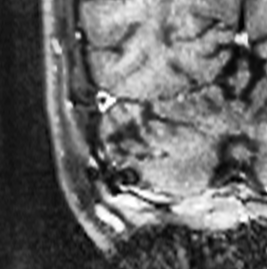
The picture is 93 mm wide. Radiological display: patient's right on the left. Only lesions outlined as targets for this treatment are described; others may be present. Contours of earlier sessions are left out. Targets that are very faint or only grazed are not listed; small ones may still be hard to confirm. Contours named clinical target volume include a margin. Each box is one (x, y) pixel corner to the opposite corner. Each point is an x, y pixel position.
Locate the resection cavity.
There is a resection cavity in the right cerebellar hemisphere, 24 x 21 mm, at box (102, 117) to (169, 169).
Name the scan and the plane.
Brain MRI, T1-weighted; coronal slice, close-up.